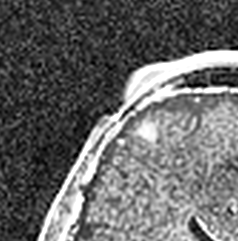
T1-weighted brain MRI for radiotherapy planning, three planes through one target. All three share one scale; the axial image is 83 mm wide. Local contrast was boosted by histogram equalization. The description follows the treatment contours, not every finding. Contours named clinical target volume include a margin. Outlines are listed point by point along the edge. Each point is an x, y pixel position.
Axial: 7 mm across and 8 mm from front to back, outline 140,122 153,122 156,125 155,145 143,142 136,135 136,126.
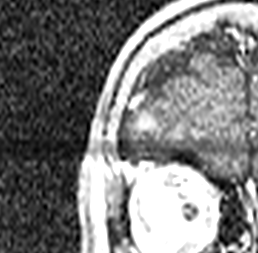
Coronal: 7 mm wide and 6 mm high, outline 136,113 155,115 154,132 135,131.
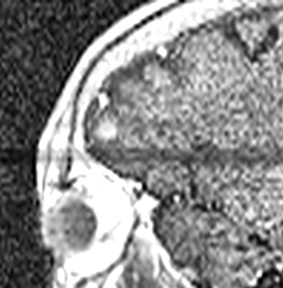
Sagittal: 7 mm from front to back and 6 mm high, outline 101,121 116,123 120,135 115,141 98,139.
{"target": "metastasis on the right, 7 x 8 x 6 mm, 0.22 mL"}